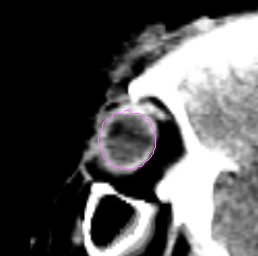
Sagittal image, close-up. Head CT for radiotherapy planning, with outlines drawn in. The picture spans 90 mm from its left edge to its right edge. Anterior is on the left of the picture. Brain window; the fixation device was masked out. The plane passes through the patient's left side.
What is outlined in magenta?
The left eye.